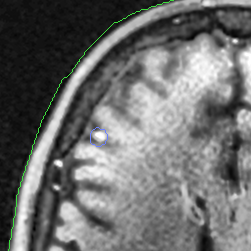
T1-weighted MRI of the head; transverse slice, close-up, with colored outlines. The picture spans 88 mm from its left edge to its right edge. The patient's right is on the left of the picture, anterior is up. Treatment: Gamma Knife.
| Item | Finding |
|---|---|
| Blue | the prescription isodose surface of an earlier Gamma Knife session (18 Gy, 52% line) |
| Green | the external contour of the head |